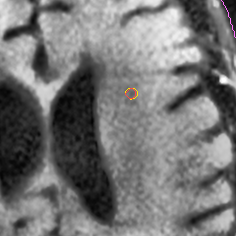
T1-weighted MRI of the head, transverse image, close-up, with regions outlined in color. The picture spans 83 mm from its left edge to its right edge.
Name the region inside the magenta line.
The external contour of the head.
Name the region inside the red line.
The contour of a metastasis in the left frontal lobe, treated in an earlier session.
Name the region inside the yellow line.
The prescription isodose surface of an earlier Gamma Knife session (22 Gy, 80% line).